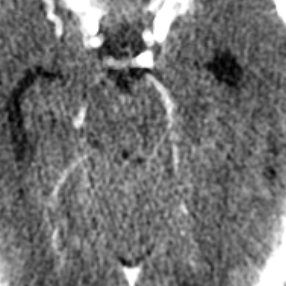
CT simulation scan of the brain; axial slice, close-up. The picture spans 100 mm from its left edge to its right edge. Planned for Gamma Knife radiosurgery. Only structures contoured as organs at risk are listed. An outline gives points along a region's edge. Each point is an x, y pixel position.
Position of the brainstem: outline 94,82 109,83 117,103 138,83 155,82 176,112 176,128 164,150 148,161 134,161 126,155 113,155 114,162 100,159 79,115 83,94.